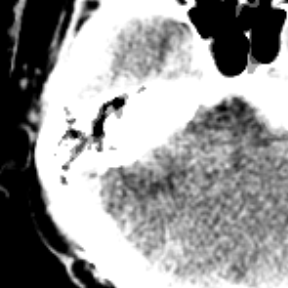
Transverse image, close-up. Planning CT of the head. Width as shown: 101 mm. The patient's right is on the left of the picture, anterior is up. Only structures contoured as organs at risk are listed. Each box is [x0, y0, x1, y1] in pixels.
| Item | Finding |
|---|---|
| Brainstem | box [197, 105, 269, 170] |
| Right cochlea | box [128, 101, 144, 117] |